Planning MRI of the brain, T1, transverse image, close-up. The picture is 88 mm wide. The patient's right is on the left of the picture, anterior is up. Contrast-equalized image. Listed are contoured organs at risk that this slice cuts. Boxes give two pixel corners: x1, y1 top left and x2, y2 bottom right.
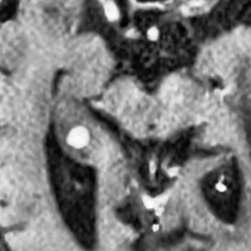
{"brainstem": "box x1=92 y1=72 x2=214 y2=140"}